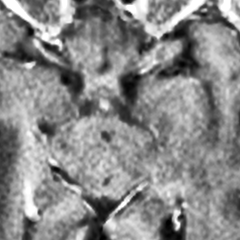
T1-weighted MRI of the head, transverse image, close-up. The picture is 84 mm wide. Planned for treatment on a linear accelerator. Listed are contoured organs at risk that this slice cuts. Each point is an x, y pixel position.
Findings: Position of the right optic nerve: (47, 14). Position of the optic chiasm: (86, 68). Brainstem: (132, 153).